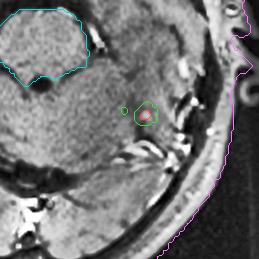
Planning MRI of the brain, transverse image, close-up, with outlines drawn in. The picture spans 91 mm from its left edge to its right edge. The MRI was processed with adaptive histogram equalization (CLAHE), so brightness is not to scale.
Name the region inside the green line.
The planning target volume (PTV).
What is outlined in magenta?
The external contour of the head.
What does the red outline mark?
The gross tumor volume (GTV) of a metastasis on the left.
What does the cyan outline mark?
The brainstem.